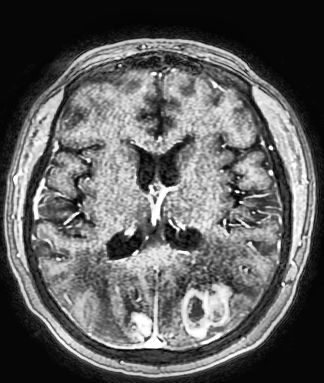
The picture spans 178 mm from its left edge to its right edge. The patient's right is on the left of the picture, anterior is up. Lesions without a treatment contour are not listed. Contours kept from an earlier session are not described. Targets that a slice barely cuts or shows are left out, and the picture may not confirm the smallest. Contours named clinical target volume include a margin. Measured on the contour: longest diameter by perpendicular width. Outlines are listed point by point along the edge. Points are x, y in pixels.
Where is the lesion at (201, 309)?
A metastasis in the left parietal lobe measures 34 x 27 mm.
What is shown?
Planning MRI of the brain, T1; axial slice.